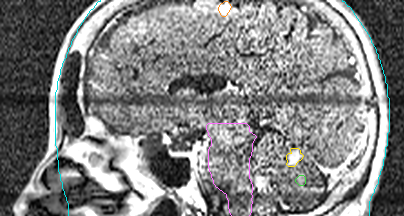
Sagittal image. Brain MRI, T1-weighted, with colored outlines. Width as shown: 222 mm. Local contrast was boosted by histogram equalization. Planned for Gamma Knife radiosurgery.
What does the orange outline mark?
The gross tumor volume (GTV) of a metastasis.
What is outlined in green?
The gross tumor volume (GTV) of a metastasis.
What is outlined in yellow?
The gross tumor volume (GTV) of a metastasis.
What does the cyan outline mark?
The external contour of the head.
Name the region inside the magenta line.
The brainstem.